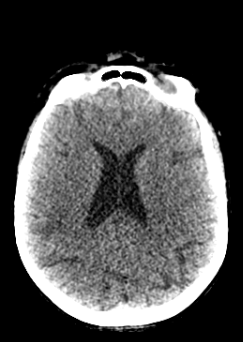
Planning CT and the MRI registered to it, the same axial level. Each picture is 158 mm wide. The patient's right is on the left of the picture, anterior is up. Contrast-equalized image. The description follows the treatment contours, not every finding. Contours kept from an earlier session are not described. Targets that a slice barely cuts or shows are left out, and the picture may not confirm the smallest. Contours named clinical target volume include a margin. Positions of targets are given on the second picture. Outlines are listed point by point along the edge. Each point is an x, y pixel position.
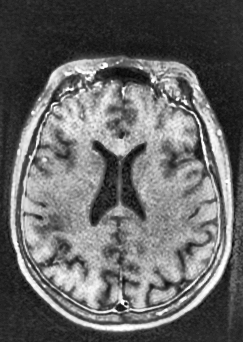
A metastasis in the right frontotemporal region, 4 mm: outline 45,156 48,162 41,161. A metastasis in the right frontal lobe measures 4 mm; position: outline 96,151 99,151 99,156 95,155.